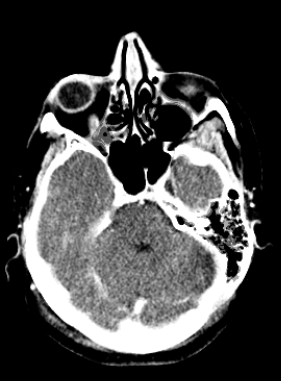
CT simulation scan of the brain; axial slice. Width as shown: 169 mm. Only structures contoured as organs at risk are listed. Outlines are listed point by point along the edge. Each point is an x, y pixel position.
{"brainstem": "outline (144, 203) (155, 205) (163, 214) (169, 227) (167, 239) (152, 245) (121, 241) (115, 230) (119, 213) (129, 204)"}